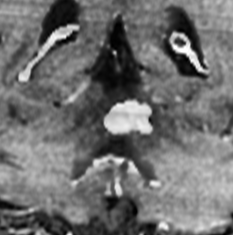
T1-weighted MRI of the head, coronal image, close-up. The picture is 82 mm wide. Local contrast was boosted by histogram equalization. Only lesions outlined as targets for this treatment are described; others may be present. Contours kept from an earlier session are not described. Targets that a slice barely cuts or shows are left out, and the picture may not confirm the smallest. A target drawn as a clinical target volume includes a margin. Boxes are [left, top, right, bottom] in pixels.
- A metastasis in the left cerebellar hemisphere, 18 x 13 mm: box [104, 99, 155, 136].